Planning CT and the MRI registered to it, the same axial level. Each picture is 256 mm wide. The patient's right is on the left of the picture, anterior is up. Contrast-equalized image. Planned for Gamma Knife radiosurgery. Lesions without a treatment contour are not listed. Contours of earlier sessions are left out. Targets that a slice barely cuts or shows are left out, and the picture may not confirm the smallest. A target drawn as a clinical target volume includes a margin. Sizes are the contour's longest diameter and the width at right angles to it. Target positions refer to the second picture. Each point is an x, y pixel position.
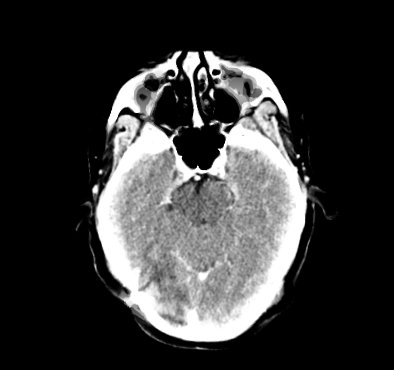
Position of the brainstem: (206, 200).
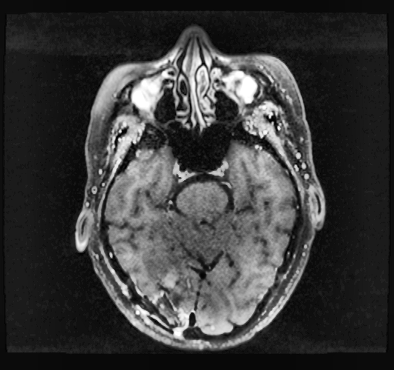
There is a surgical cavity on the right, 34 x 21 mm, at (162, 298).